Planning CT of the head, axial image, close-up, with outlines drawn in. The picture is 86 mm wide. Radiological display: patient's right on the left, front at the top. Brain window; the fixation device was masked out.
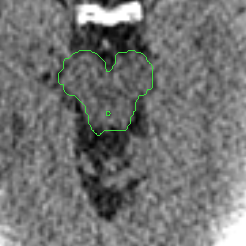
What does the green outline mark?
The brainstem.